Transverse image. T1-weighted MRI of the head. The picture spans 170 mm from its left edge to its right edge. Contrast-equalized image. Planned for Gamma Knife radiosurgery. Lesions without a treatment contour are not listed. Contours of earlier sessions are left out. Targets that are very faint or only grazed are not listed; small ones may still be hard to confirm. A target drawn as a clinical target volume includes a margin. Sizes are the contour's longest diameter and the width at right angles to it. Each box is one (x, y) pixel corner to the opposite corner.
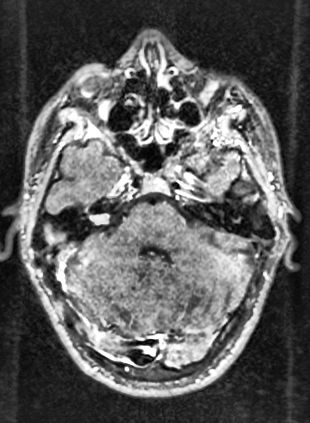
Findings: A tumor in the region of the right internal auditory canal and cerebellopontine angle measures 11 x 7 mm; position: box (90, 214) to (110, 228). Brainstem: box (127, 204) to (187, 250). The left eye is at box (188, 61) to (221, 94). Right eye: box (73, 59) to (116, 101).
Impression: Tumor in the region of the right internal auditory canal and cerebellopontine angle.